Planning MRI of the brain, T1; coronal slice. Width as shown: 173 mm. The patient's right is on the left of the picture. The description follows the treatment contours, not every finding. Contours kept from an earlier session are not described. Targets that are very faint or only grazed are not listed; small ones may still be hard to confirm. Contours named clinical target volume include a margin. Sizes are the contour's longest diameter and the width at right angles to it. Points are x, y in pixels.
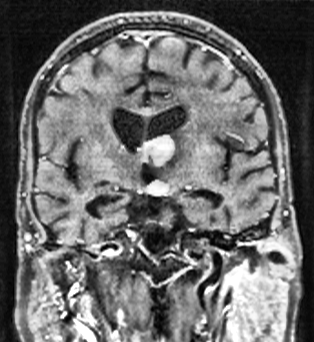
A tumor in or next to the ventricles, 21 x 16 mm: (160, 148). There is a tumor on the left, 14 x 11 mm, at (156, 187).